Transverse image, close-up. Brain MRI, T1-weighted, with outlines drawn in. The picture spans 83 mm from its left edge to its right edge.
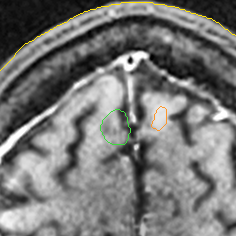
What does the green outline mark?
The prescription isodose surface of an earlier Gamma Knife session (20 Gy, 50% line).
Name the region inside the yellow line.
The external contour of the head.
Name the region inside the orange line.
The gross tumor volume (GTV) of a metastasis in the left superior frontal lobe.